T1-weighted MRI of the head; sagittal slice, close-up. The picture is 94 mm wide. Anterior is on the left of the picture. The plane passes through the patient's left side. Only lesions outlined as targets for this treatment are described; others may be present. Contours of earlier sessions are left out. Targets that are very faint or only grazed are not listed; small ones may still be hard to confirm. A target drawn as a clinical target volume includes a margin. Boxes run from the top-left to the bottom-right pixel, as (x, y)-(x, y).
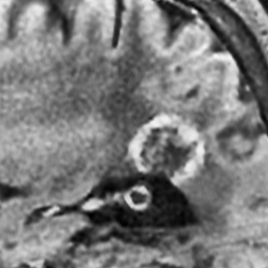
Findings: A metastasis in the left periventricular region, 28 x 20 mm: box (128, 117)-(209, 169); box (138, 171)-(201, 186).
Impression: Metastasis in the left periventricular region.